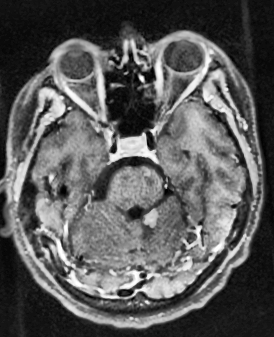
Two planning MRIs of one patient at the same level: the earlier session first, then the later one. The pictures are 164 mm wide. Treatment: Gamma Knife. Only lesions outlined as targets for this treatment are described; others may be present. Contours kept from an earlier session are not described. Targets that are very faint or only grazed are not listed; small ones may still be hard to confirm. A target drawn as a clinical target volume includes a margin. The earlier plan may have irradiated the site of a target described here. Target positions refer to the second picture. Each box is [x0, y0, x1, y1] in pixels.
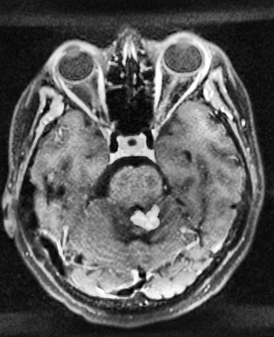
{"target 1": "outlined again, in the left cerebellar hemisphere, 18 x 15 mm, position box [131, 206, 159, 229]; 0.62 mL earlier, 1.5 mL now", "target 2": "new metastasis on the left, 4 mm, position box [181, 228, 187, 233], not a target earlier"}